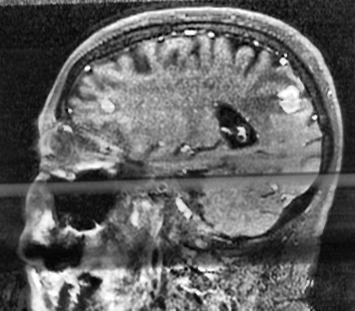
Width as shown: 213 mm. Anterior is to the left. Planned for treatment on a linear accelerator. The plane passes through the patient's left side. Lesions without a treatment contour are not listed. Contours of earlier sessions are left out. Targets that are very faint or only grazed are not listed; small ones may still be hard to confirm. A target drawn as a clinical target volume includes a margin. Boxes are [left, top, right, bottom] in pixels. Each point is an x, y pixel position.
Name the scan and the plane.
T1-weighted brain MRI for radiotherapy planning, sagittal image.
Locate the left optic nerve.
box [100, 148, 115, 155]
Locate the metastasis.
A metastasis in the left frontal lobe, 10 x 7 mm: box [100, 100, 114, 113].
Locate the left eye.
box [44, 135, 77, 163]